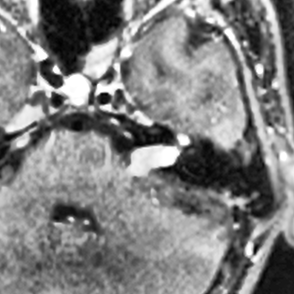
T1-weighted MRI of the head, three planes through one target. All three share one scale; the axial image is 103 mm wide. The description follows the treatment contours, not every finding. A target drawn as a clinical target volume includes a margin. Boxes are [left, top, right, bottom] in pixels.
Axial: 18 mm across and 11 mm from front to back, box [129, 145, 180, 176].
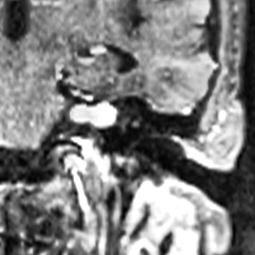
Coronal: 16 mm wide and 9 mm high, box [69, 102, 116, 128].
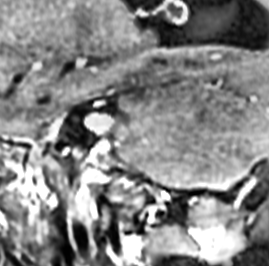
Sagittal: 10 mm from front to back and 7 mm high.
Findings: Target: a tumor in the region of the left internal auditory canal and cerebellopontine angle, 18 x 11 x 9 mm (transverse, anteroposterior, craniocaudal), 0.68 mL.